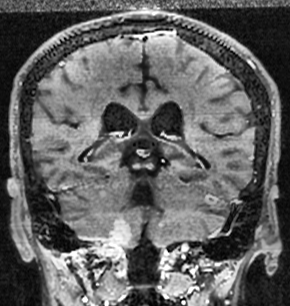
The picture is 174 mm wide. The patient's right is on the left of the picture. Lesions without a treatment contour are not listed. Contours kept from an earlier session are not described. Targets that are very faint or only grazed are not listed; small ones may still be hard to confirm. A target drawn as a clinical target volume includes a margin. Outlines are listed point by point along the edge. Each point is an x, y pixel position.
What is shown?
Coronal image. T1-weighted brain MRI for radiotherapy planning.
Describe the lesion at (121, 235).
A resection cavity of 18 x 16 mm lies in the right posterior fossa.